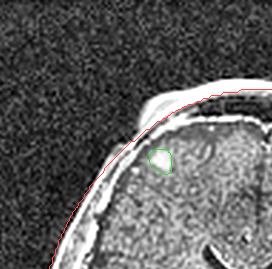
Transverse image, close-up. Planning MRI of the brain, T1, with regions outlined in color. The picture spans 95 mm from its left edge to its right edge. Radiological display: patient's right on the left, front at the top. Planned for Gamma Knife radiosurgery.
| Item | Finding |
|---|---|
| Green | the gross tumor volume (GTV) of a metastasis on the right |
| Red | the external contour of the head |